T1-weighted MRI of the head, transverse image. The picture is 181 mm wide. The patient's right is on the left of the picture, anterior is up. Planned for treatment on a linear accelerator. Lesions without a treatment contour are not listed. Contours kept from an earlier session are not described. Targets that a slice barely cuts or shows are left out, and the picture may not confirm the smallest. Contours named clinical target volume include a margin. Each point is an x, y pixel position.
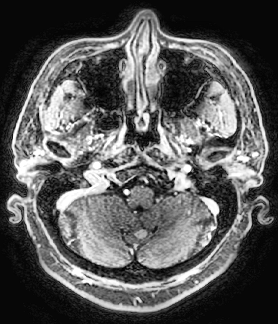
{"target": "metastasis in the left cerebellar hemisphere, 9 x 6 mm, (142, 232)"}